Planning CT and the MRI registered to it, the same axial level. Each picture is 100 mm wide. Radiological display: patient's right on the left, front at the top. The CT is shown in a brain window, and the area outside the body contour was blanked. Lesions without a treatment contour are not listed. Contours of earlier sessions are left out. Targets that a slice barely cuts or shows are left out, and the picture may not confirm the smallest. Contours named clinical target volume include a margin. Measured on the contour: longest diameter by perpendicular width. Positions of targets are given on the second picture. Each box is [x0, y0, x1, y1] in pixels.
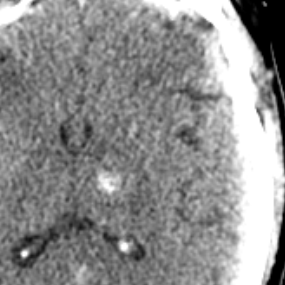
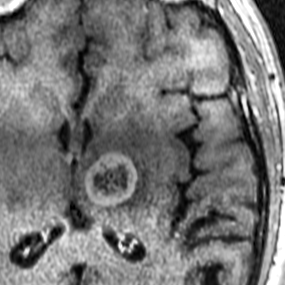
Findings: A metastasis in the left thalamus, 20 x 18 mm: box [88, 154, 138, 206].